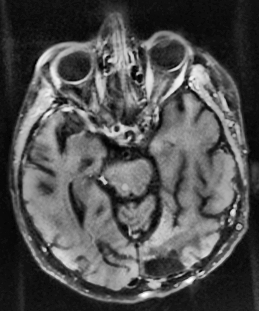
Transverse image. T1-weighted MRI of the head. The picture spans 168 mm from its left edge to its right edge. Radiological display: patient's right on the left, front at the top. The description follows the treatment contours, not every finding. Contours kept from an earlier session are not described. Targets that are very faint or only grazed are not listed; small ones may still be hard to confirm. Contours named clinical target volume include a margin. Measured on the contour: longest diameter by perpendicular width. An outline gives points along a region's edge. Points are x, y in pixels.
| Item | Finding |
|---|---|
| Target | metastasis in the brainstem, 4 mm, outline 124,184 128,186 128,190 123,190 122,189 122,186 |
| Left lens | outline 165,37 171,37 174,39 175,43 171,48 160,47 159,45 160,39 |
| Right eye | outline 70,47 86,50 95,60 93,76 82,86 69,86 56,73 59,56 |
| Brainstem | outline 133,156 142,157 149,162 153,169 153,177 147,186 146,195 139,198 129,195 123,198 113,187 107,187 102,179 115,162 |